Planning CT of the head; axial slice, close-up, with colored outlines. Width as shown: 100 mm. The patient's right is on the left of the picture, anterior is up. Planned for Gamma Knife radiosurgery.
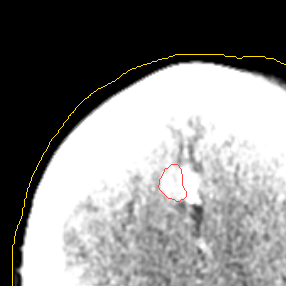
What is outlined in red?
The gross tumor volume (GTV) of a metastasis in the right frontal lobe.
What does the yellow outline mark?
The external contour of the head.